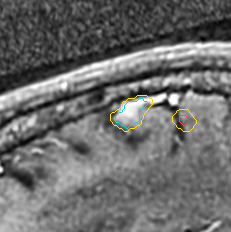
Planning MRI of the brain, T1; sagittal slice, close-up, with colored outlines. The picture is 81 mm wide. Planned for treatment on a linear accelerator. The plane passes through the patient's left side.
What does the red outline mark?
The gross tumor volume (GTV) of a metastasis in the left parietal lobe.
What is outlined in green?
The planning target volume (PTV).
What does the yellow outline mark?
The combined planning target volume of several targets.
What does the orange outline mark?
The planning target volume (PTV).
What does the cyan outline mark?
The gross tumor volume (GTV) of a metastasis in the left frontal lobe.